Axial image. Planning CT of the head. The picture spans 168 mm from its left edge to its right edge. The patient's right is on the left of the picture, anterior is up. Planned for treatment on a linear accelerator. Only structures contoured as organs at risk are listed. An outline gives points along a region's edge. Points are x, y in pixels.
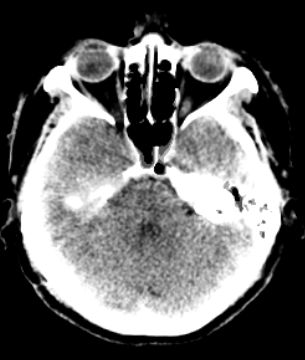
Findings: Right eye: outline (89, 40) (106, 43) (117, 56) (114, 72) (100, 83) (79, 77) (73, 68) (73, 56). The left eye is at outline (202, 45) (217, 47) (226, 57) (224, 77) (210, 84) (193, 79) (189, 70) (192, 51). The brainstem is at outline (144, 180) (161, 180) (178, 195) (178, 215) (167, 224) (133, 221) (119, 211) (117, 202) (123, 192). Right lens: outline (89, 45) (101, 45) (102, 51) (85, 53) (84, 48).